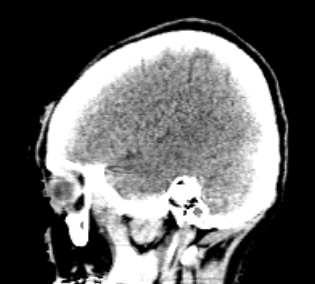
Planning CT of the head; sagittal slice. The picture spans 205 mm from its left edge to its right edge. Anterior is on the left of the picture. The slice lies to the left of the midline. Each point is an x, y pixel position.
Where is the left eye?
(62, 193)